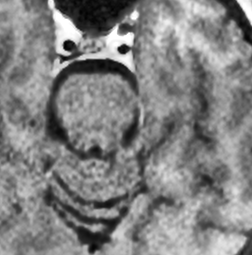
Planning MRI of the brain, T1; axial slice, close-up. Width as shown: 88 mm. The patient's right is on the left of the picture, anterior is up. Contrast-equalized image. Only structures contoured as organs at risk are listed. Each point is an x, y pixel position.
Findings: Brainstem: (91, 109).